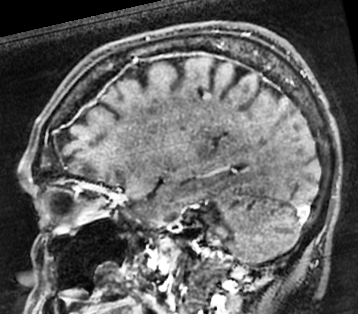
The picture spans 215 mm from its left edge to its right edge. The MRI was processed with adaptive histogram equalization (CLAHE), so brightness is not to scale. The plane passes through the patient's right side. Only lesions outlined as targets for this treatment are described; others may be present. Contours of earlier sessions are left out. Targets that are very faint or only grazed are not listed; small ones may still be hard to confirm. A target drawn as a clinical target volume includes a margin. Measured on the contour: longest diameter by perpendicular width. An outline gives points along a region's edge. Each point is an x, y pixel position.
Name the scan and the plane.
Sagittal image. Brain MRI, T1-weighted.
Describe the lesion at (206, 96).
A metastasis of 6 mm lies in the right precentral gyrus.